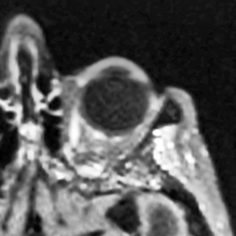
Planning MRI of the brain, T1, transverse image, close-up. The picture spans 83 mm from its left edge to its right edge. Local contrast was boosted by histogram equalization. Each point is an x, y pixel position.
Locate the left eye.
(113, 97)
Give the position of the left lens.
(112, 79)
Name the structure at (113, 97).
The left eye.